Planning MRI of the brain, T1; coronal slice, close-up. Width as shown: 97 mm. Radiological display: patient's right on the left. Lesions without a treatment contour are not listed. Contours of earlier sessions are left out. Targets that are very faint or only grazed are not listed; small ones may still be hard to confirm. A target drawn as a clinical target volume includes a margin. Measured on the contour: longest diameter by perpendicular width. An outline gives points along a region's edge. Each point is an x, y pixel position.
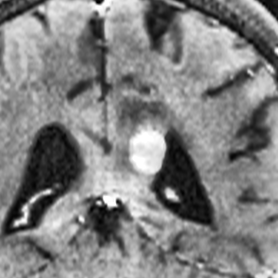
Findings: A tumor in or next to the ventricles measures 15 x 13 mm; position: outline 141,133 158,133 165,142 160,170 153,174 136,171 131,163 130,145.
Impression: Tumor in or next to the ventricles.